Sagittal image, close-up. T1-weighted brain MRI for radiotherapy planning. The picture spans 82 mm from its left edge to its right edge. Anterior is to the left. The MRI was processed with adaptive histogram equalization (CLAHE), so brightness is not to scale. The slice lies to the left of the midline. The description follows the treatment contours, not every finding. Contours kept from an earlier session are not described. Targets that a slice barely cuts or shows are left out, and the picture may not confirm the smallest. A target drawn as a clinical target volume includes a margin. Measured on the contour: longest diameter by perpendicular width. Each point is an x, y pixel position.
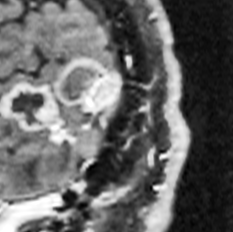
There is a metastasis in the left parietal lobe, 16 x 11 mm, at (93, 105); (97, 83).